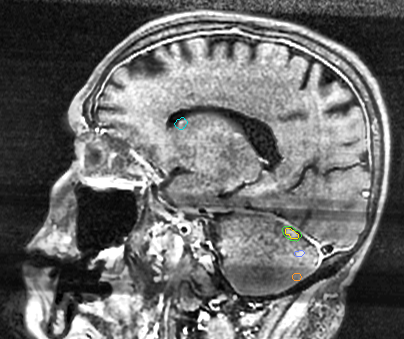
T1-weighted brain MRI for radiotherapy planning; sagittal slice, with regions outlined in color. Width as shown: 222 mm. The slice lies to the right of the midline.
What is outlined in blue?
The gross tumor volume (GTV) of a metastasis in the right cerebellar hemisphere.
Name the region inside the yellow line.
The gross tumor volume (GTV) of a metastasis in the right cerebellar hemisphere.
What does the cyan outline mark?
The planning target volume (PTV).
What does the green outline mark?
The planning target volume (PTV).
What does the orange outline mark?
The planning target volume (PTV).